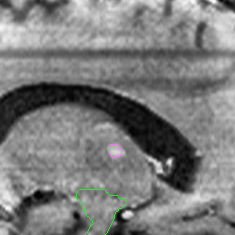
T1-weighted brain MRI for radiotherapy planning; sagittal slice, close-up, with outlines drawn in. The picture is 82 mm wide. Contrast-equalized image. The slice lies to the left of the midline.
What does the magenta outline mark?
The gross tumor volume (GTV) of a metastasis in the left deep gray matter region.
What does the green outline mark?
The brainstem.